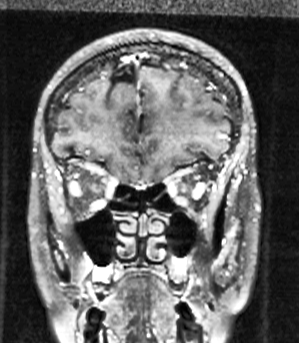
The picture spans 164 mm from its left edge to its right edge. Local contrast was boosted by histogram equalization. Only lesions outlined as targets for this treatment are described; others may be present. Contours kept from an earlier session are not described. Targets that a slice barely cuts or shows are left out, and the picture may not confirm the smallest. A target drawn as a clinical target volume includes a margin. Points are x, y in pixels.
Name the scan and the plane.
Brain MRI, T1-weighted, coronal image.
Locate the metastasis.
A metastasis in the left frontal lobe, 7 x 4 mm: (219, 135).